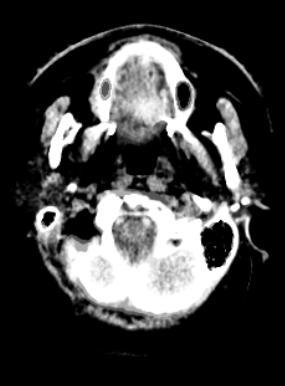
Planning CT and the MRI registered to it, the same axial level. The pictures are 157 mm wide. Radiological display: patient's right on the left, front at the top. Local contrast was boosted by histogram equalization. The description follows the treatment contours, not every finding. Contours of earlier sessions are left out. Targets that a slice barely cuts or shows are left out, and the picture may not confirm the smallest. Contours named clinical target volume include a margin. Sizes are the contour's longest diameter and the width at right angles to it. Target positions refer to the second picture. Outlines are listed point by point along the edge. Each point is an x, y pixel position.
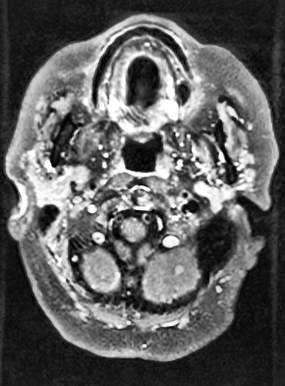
Findings: A metastasis in the left cerebellar hemisphere measures 6 x 5 mm; position: outline 178,267 182,268 185,273 175,278 175,270.